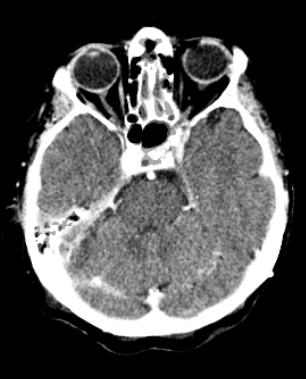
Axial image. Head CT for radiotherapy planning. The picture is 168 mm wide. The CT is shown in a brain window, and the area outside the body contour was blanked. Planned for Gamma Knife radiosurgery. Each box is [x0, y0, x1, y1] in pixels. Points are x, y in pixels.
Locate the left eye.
box [184, 40, 227, 83]
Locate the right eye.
box [73, 46, 118, 92]
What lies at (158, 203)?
The brainstem.